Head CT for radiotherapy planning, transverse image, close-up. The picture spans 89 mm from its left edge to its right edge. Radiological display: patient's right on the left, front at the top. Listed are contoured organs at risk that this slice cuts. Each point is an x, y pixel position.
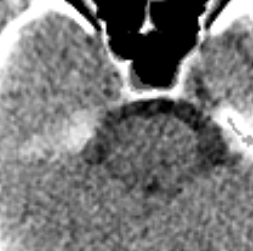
- Brainstem: (147, 151).